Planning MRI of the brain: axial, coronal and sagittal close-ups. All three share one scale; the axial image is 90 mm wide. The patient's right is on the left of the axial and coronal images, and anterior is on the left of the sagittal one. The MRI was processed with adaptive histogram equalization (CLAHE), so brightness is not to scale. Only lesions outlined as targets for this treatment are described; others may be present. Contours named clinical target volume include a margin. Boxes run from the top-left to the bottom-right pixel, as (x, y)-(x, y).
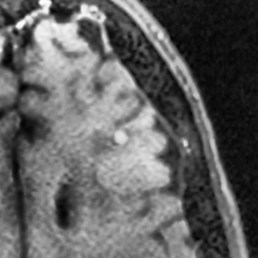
Axial: 2 mm across and 2 mm from front to back, box (117, 137)-(124, 143).
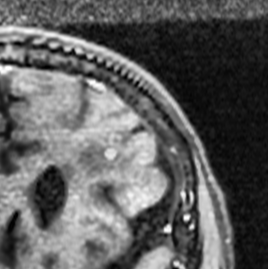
Coronal: 2 mm wide and 2 mm high, box (107, 147)-(113, 154).
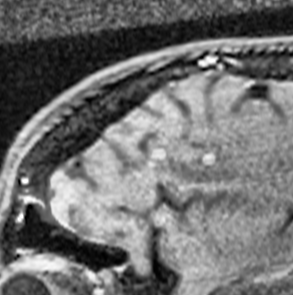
Sagittal: 2 mm from front to back and 2 mm high.
- The metastasis in the left frontal lobe measures 2 mm from side to side, 2 mm from front to back and 2 mm in height, with a volume of 0.007 mL.